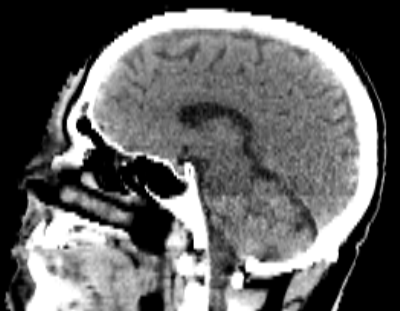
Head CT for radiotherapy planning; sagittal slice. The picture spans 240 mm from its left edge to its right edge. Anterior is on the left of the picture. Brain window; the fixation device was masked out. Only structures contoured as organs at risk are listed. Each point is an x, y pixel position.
- The brainstem is at (221, 191).